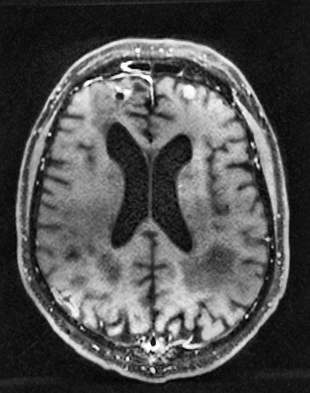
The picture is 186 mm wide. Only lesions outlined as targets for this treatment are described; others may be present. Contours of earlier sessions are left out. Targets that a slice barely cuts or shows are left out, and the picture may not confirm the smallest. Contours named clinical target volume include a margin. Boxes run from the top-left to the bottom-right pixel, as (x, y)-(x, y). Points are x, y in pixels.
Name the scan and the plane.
T1-weighted MRI of the head, axial image.
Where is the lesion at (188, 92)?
A metastasis of 9 mm lies in the left frontal lobe.